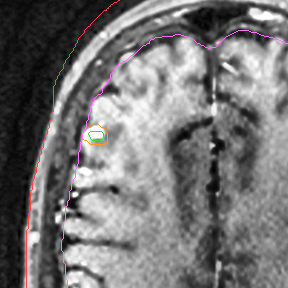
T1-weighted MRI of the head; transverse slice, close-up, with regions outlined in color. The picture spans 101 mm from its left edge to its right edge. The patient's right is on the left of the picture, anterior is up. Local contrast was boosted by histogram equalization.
- Green: the gross tumor volume (GTV) of a metastasis in the right frontal lobe.
- Orange: the planning target volume (PTV).
- Red: the external contour of the head.
- Magenta: the brain.